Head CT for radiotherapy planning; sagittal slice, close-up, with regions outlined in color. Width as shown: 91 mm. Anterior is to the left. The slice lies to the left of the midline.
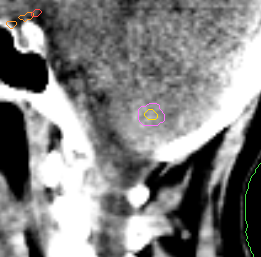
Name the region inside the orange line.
The optic chiasm.
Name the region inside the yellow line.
The gross tumor volume (GTV) of a metastasis in the cerebellum.
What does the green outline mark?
The external contour of the head.
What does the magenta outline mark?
The planning target volume (PTV).
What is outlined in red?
The left optic tract.